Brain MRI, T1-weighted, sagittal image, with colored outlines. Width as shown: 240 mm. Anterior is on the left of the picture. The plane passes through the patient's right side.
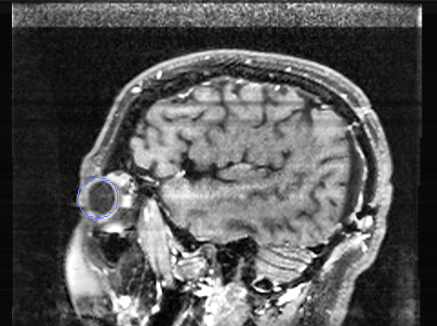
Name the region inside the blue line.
The right eye.